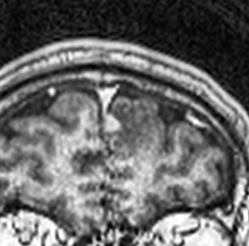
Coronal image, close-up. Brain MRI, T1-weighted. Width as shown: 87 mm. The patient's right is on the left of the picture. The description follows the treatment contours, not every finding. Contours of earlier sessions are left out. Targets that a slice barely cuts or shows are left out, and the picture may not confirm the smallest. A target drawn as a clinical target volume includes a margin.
A metastasis of 9 x 8 mm lies in the left frontal lobe.